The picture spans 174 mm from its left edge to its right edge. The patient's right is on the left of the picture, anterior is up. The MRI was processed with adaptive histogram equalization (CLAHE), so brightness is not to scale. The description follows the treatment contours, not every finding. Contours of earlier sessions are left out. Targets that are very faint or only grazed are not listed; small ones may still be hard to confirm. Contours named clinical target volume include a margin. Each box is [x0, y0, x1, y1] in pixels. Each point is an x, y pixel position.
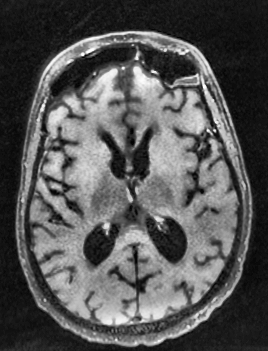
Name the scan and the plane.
Axial image. Head MRI for radiotherapy planning.
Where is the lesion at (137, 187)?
There is a tumor in or next to the ventricles, 5 mm.